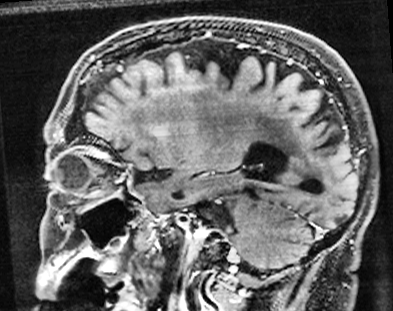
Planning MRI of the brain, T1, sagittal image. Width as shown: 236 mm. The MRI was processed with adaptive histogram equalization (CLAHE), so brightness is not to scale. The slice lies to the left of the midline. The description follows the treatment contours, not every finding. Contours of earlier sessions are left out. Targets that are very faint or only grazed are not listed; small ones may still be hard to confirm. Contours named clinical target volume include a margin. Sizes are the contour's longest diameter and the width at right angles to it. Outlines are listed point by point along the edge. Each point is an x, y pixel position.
A metastasis in the left internal capsule, 10 x 8 mm: outline 161,126 167,128 165,139 160,139 153,131 154,127.